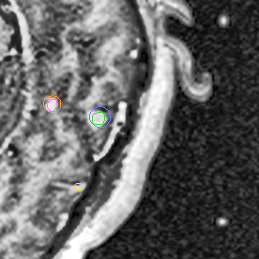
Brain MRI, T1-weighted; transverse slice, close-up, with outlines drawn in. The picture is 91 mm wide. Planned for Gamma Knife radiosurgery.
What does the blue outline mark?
A prescription isodose surface of an earlier Gamma Knife session.
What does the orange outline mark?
A prescription isodose surface of an earlier Gamma Knife session.
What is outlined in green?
The contour of a metastasis in the left temporal lobe, treated in an earlier session.
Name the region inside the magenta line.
The contour of a metastasis on the left, treated in an earlier session.
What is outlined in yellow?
The contour of a metastasis on the left, which the earlier plan also has.